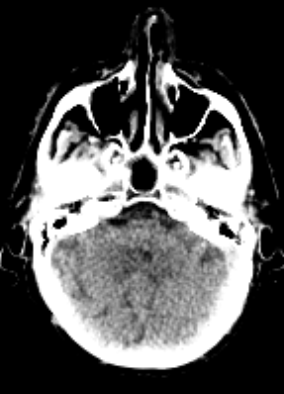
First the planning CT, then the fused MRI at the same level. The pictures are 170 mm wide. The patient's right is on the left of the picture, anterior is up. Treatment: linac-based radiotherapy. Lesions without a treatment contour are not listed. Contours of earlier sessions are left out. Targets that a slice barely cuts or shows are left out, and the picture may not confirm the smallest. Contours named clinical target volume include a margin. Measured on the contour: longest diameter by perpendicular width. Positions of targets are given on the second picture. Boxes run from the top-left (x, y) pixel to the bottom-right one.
The brainstem is at box (110, 215) to (172, 251).
Position of the left cochlea: box (196, 211) to (201, 215).
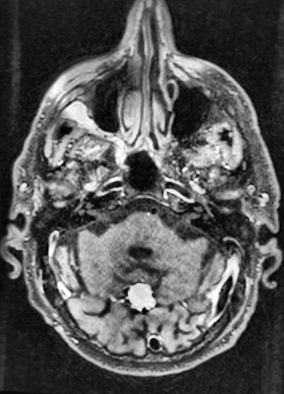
Findings: A metastasis in the cerebellum, 22 x 20 mm: box (120, 286) to (154, 316).